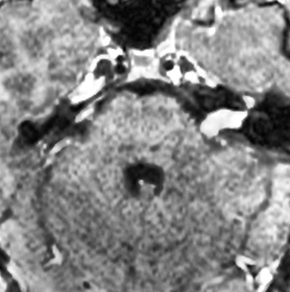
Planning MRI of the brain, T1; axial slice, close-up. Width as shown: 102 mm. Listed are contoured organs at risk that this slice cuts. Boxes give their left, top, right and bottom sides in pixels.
- Brainstem: box left=95, top=95, right=194, bottom=168.